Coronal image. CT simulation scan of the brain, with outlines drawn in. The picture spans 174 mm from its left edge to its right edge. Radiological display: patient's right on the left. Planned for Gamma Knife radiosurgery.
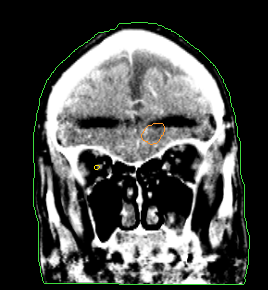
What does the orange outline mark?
The gross tumor volume (GTV) of a metastasis in the left frontal lobe.
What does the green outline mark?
The external contour of the head.
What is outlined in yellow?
The right optic nerve.